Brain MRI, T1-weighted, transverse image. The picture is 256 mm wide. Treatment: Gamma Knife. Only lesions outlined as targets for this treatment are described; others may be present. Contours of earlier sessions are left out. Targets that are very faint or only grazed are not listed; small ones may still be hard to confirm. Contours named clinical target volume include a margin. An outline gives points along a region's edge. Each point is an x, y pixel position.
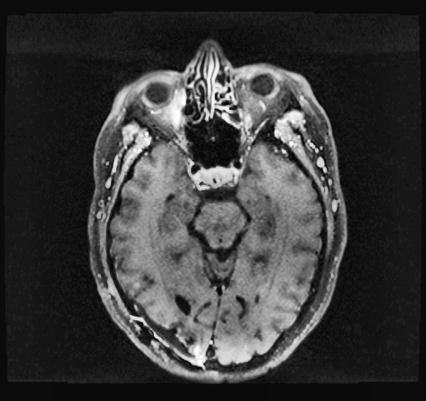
- There is a metastasis in the right temporal lobe, 3 mm.
- Left eye: outline 259,65 269,66 278,74 278,89 269,98 255,98 246,88 248,72.
- The right eye is at outline 154,72 170,77 175,87 173,99 163,106 149,104 142,94 144,80.
- The brainstem is at outline 226,199 238,206 244,227 230,248 211,248 204,234 196,230 198,220 207,203.